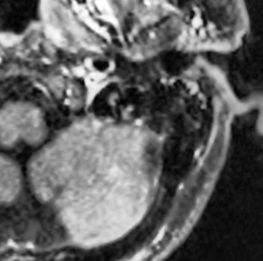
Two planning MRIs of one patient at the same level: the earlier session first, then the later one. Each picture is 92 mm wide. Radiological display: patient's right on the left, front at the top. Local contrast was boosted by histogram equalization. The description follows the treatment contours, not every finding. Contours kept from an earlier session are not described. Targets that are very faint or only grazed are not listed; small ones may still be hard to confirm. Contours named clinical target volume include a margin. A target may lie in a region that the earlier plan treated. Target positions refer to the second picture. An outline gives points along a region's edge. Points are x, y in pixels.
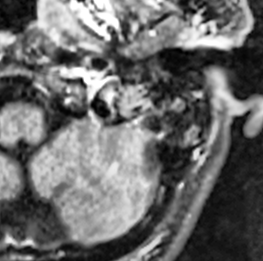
- On the later scan a metastasis in the left cerebellar hemisphere was outlined as a target, 6 x 5 mm, position outline 112,161 119,164 119,173 107,179 104,171; it was not a target in the earlier plan.